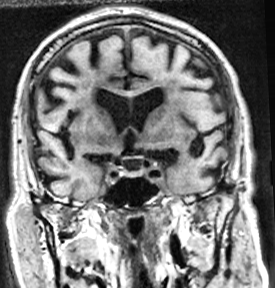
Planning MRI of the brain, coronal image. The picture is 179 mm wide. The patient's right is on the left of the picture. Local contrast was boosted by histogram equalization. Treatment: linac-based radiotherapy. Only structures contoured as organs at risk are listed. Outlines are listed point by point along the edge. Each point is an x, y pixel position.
Findings: The optic chiasm is at outline (125, 155) (143, 155) (144, 160) (125, 160).